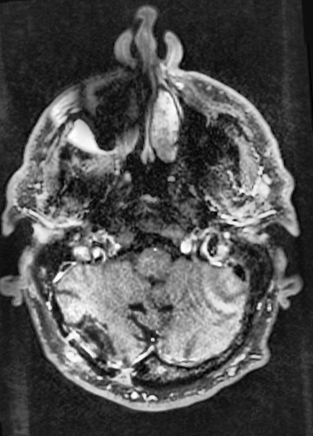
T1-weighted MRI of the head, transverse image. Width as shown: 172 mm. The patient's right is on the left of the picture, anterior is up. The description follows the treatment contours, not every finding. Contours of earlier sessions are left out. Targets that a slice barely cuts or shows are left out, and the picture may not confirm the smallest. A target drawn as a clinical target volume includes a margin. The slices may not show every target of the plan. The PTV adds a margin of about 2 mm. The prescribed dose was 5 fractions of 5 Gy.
There is a surgical cavity in the right cerebellar hemisphere, 43 x 23 mm.
- One target was outlined.
- The surgical cavity in the right cerebellar hemisphere measures 40 mm from side to side, 33 mm from front to back and 26 mm in height, with a volume of 9.2 mL.